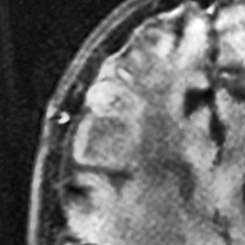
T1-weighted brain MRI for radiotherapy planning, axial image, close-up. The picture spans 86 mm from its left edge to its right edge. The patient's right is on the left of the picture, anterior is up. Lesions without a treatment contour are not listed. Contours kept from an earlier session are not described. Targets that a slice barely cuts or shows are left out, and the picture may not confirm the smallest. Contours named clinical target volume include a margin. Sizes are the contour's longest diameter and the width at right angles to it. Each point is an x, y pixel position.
A metastasis in the right frontal lobe, 18 x 12 mm: (114, 79).